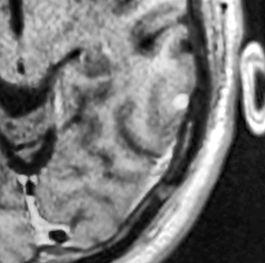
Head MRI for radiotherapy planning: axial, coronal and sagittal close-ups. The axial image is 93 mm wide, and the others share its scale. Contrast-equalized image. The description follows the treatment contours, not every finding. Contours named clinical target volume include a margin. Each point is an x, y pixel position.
Axial: 6 mm across and 6 mm from front to back, (180, 101).
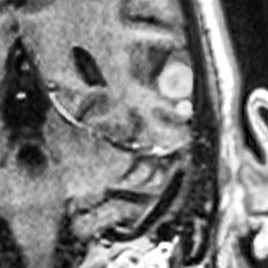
Coronal: 6 mm wide and 6 mm high, (185, 107).
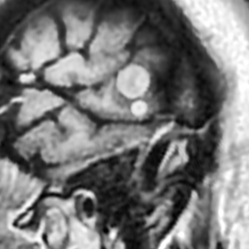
Sagittal: 5 mm from front to back and 6 mm high, (138, 108).
- The metastasis in the left posterior temporal lobe measures 6 mm from side to side, 6 mm from front to back and 6 mm in height, with a volume of 0.10 mL.